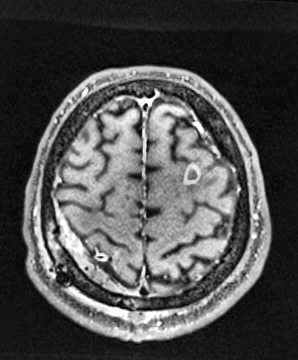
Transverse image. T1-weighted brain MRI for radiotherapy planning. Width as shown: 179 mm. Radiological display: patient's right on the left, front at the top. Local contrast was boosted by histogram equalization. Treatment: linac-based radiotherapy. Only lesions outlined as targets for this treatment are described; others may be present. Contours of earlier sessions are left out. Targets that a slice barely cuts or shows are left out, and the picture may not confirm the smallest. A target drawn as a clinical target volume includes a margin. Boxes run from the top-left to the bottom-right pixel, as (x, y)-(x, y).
There is a metastasis in the right parietal lobe, 14 mm, at box (97, 254)-(118, 274).